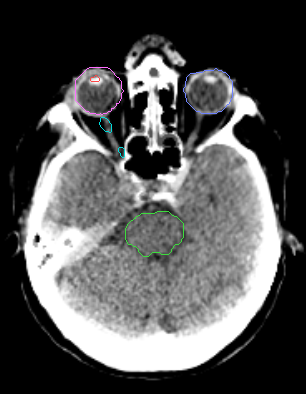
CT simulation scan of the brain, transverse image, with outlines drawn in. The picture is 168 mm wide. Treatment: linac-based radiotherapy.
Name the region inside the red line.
The right lens.
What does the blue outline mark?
The left eye.
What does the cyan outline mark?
The right optic nerve.
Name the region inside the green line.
The brainstem.
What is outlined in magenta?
The right eye.